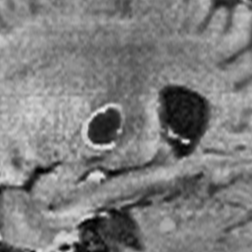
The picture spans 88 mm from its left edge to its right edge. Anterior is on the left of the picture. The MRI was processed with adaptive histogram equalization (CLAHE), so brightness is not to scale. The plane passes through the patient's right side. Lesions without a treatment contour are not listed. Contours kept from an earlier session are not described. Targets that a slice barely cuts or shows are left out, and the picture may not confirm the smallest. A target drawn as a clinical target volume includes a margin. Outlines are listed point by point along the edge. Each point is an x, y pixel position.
- T1-weighted MRI of the head, sagittal image, close-up.
- There is a metastasis in the right thalamus, 19 x 14 mm, at outline 113,102 123,105 127,115 120,141 112,151 92,151 81,139 81,128 95,110.